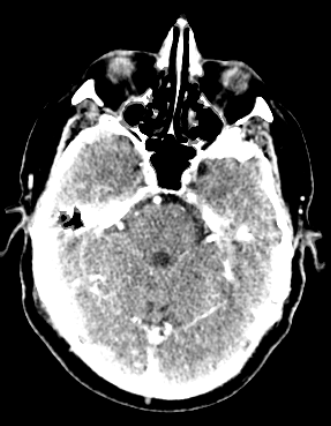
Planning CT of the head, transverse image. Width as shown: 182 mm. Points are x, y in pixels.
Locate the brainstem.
(171, 228)
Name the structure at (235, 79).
The left eye.
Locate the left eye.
(235, 79)